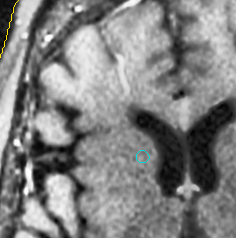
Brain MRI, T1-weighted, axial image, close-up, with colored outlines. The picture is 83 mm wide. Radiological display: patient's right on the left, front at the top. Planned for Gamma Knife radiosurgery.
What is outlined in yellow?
The external contour of the head.
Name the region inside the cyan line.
The prescription isodose surface of an earlier Gamma Knife session (18 Gy, 75% line).